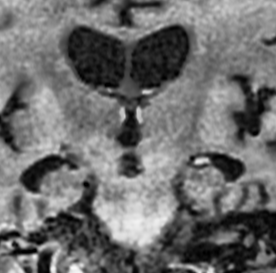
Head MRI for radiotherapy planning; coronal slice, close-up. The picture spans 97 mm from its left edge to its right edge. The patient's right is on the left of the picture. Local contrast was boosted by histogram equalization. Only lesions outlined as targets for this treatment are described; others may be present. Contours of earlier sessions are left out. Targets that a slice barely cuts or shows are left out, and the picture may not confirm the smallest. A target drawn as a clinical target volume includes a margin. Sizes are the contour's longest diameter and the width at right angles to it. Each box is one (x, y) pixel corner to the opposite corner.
A tumor in or next to the ventricles, 6 x 3 mm: box (136, 106) to (146, 124).